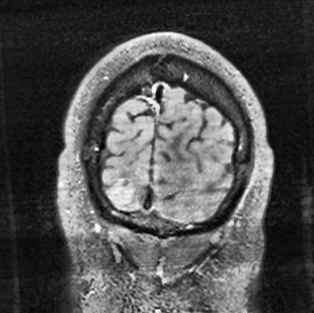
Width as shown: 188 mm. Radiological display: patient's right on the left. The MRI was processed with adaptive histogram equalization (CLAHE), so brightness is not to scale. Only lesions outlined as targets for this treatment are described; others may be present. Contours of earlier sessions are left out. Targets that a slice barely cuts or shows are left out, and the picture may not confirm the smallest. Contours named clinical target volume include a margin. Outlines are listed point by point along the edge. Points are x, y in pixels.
Findings: Planning MRI of the brain, T1, coronal image. A metastasis in the right occipital lobe, 18 x 14 mm: outline 121,179 127,179 134,185 135,192 129,204 113,206 108,194.
Impression: Metastasis in the right occipital lobe.